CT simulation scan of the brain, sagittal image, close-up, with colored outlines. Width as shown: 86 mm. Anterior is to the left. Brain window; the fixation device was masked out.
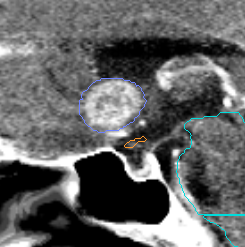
{"blue": "the gross tumor volume (GTV) of a metastasis in the corpus callosum", "cyan": "the brainstem", "orange": "the optic chiasm"}